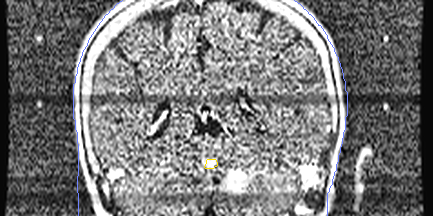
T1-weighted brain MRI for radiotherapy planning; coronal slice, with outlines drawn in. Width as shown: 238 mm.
{"yellow": "the gross tumor volume (GTV) of a metastasis", "blue": "the external contour of the head"}